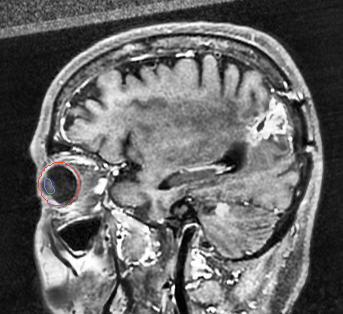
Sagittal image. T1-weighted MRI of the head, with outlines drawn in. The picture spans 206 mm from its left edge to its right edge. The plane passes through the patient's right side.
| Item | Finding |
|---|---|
| Blue | the right lens |
| Red | the right eye |